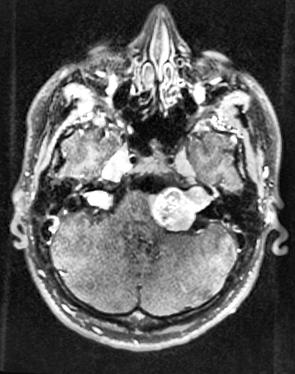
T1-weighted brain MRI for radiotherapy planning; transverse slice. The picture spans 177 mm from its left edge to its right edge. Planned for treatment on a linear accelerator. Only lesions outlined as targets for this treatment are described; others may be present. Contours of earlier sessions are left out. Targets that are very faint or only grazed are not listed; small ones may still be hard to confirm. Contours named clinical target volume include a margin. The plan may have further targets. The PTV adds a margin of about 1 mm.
On the left, a tumor of 39 x 27 mm.
{"targets": "1", "target": "tumor on the left, 39 x 36 x 34 mm, 13.2 mL", "nearby organ at risk": "brainstem, touching"}